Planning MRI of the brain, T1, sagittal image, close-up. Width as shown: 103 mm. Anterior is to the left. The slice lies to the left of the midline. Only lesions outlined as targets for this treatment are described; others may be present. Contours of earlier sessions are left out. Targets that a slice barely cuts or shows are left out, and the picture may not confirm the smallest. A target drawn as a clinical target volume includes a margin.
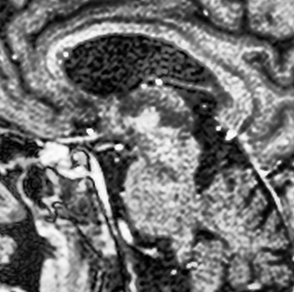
On the left, a tumor of 19 x 12 mm.